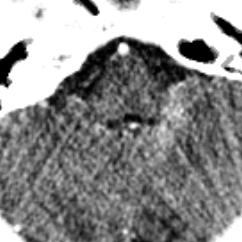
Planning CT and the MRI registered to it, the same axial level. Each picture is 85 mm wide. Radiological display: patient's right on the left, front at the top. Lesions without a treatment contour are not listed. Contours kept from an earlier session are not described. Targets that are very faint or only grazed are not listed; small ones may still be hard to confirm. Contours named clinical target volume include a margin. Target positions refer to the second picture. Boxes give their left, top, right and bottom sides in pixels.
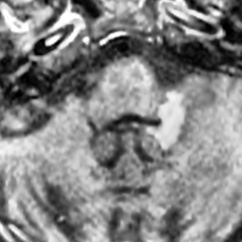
{"target": "tumor in the left cerebellar hemisphere, 20 x 13 mm, box left=146, top=92, right=184, bottom=148"}